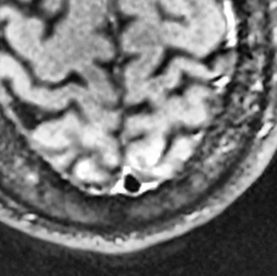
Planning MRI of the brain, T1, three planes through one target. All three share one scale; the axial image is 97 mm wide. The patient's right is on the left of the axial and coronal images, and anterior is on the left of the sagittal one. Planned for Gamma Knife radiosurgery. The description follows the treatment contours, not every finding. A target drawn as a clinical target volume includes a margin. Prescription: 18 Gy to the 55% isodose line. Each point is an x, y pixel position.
Axial: 8 mm across and 9 mm from front to back, (154, 155).
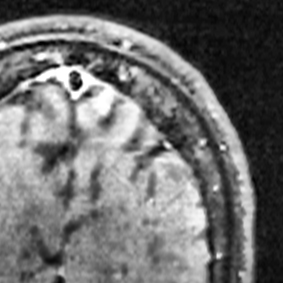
Coronal: 8 mm wide and 8 mm high.
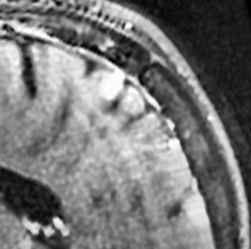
Sagittal: 9 mm from front to back and 9 mm high, (114, 89).
{"target": "metastasis in the left parietal lobe, 9 x 10 x 9 mm, 0.26 mL"}